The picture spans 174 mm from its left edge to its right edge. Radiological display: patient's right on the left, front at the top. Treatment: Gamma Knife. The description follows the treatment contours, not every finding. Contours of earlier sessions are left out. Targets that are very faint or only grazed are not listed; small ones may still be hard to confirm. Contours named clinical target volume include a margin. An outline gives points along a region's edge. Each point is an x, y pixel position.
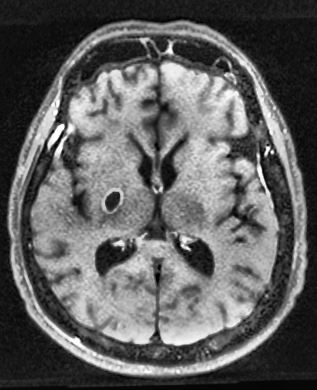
- Planning MRI of the brain, T1; transverse slice.
- A metastasis in the right thalamus measures 17 x 12 mm; position: outline 113,185 124,191 125,202 117,212 106,216 101,198.